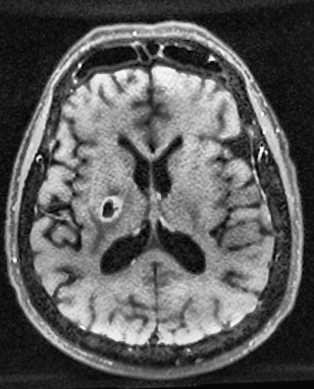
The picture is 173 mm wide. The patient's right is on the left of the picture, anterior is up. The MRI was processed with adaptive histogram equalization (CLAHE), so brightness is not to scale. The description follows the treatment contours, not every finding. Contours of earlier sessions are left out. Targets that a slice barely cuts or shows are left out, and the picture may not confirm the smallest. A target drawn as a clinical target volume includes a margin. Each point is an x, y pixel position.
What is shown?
Head MRI for radiotherapy planning; transverse slice.
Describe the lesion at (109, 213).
A metastasis in the right deep gray matter region measures 16 x 11 mm.